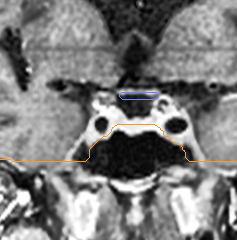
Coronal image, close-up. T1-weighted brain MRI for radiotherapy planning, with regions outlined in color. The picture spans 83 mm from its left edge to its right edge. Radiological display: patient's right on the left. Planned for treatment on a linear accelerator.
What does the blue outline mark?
The optic chiasm.
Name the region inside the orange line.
The brain.